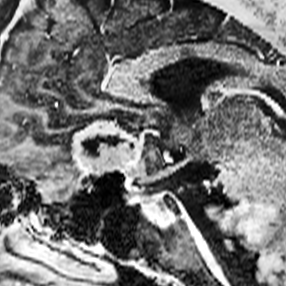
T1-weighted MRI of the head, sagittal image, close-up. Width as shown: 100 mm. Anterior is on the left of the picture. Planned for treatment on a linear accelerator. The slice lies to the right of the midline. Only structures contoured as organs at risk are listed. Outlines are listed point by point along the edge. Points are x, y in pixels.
Position of the optic chiasm: outline (182, 159) (192, 159) (193, 164) (188, 168) (162, 176) (147, 185) (129, 185) (128, 182) (139, 173) (148, 173) (159, 167) (168, 167).